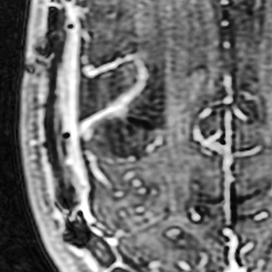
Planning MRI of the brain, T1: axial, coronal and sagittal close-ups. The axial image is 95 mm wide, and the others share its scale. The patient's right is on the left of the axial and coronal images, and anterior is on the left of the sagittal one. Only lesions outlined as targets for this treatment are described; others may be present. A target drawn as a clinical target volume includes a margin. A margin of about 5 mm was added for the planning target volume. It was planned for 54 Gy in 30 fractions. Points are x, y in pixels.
Axial: 35 mm across and 41 mm from front to back, (122, 110).
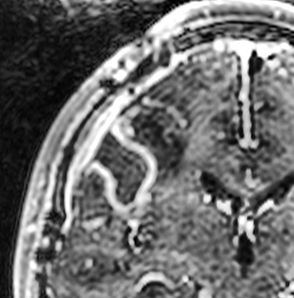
Coronal: 43 mm wide and 42 mm high, (140, 157).
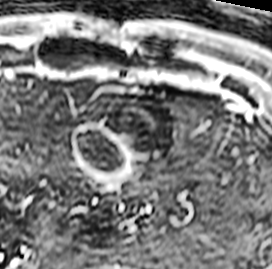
Sagittal: 41 mm from front to back and 38 mm high, (117, 143).
- Target: a tumor in the right frontoparietal region, 45 x 48 x 44 mm (transverse, anteroposterior, craniocaudal), 34.6 mL.